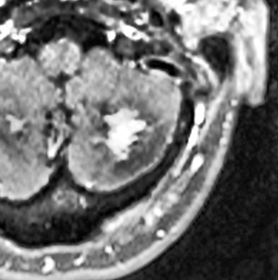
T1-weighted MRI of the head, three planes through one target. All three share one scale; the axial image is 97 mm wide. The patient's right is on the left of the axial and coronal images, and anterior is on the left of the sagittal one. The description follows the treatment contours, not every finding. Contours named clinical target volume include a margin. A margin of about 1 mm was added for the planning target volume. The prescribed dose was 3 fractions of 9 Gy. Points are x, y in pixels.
Axial: 14 mm across and 18 mm from front to back, (126, 123).
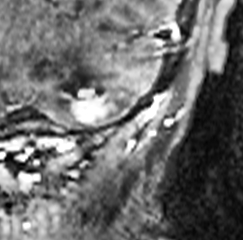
Coronal: 14 mm wide and 12 mm high, (87, 106).
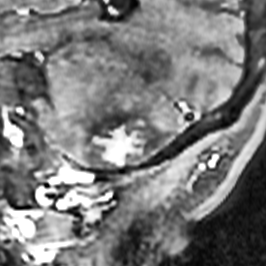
Sagittal: 20 mm from front to back and 12 mm high, (116, 146).
- The metastasis in the left cerebellar hemisphere measures 14 mm from side to side, 20 mm from front to back and 12 mm in height, with a volume of 1.4 mL.